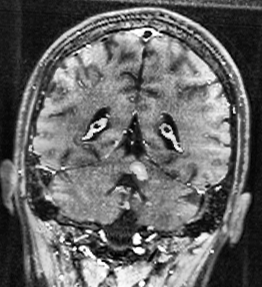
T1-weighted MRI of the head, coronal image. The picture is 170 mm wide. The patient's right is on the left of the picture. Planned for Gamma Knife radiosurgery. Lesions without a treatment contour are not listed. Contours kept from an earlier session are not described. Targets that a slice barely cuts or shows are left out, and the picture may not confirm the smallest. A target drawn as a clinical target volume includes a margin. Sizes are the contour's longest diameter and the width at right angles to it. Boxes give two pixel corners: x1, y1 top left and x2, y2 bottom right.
A metastasis in the left cerebellar hemisphere measures 15 x 10 mm; position: box x1=132 y1=161 x2=150 y2=179.